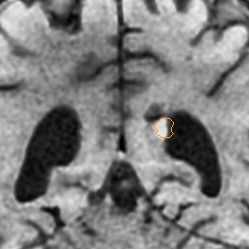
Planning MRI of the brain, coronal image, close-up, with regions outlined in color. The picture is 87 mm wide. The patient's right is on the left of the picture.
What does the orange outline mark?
The gross tumor volume (GTV) of a tumor in the left parietal lobe.